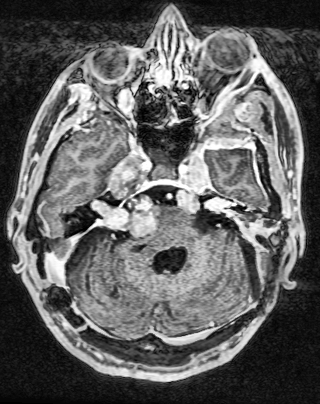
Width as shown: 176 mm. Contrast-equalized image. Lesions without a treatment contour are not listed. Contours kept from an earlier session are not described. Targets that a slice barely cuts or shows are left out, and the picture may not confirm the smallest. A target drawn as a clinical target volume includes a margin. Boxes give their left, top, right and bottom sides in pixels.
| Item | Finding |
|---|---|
| Study | Planning MRI of the brain, T1, transverse image |
| Target | tumor on the right, 55 x 36 mm, box left=93, top=138, right=158, bottom=237 |
| Right eye | box left=89, top=45, right=133, bottom=84 |
| Brainstem | box left=139, top=206, right=203, bottom=254 |
| Left lens | box left=227, top=37, right=241, bottom=43 |